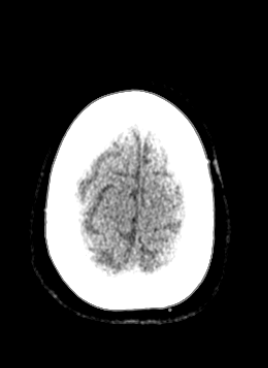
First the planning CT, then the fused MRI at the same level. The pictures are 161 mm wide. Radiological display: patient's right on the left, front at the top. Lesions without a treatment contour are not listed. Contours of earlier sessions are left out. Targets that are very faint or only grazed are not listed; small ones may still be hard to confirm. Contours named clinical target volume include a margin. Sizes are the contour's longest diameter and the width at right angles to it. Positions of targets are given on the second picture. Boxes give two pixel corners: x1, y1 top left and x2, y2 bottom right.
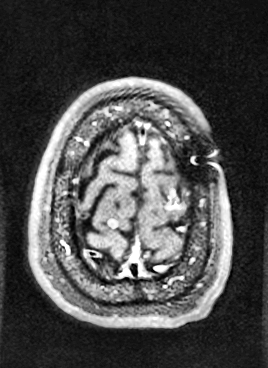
- A metastasis in the right superior frontal lobe measures 7 mm; position: box x1=107 y1=219 x2=118 y2=230.